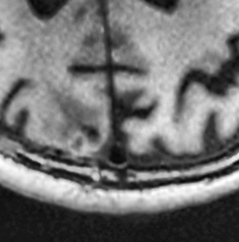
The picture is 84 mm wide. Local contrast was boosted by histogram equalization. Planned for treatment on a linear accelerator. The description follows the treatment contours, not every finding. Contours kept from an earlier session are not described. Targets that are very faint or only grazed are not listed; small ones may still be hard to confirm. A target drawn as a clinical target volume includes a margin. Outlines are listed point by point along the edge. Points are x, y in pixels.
- Transverse image, close-up. Head MRI for radiotherapy planning.
- There is a metastasis in the right parieto-occipital region, 15 x 12 mm, at outline (81, 124) (103, 124) (106, 143) (100, 152) (86, 154) (76, 149) (68, 149) (68, 139) (73, 134) (73, 129).